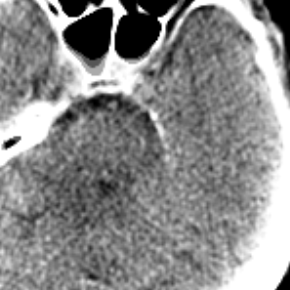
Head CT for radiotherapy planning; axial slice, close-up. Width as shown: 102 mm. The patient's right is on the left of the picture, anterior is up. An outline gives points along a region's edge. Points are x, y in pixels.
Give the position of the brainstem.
outline 86,109 134,113 150,137 150,157 141,170 124,181 104,173 84,179 60,165 54,143 66,121